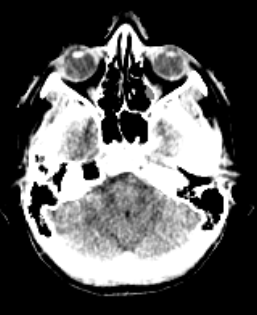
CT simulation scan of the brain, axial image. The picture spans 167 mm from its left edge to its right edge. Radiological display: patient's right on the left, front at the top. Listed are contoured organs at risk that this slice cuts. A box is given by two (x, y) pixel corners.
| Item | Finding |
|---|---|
| Right lens | box (73, 48)-(87, 55) |
| Right eye | box (58, 41)-(101, 85) |
| Brainstem | box (111, 175)-(143, 212) |
| Left lens | box (169, 48)-(177, 53) |
| Left eye | box (153, 41)-(195, 83) |